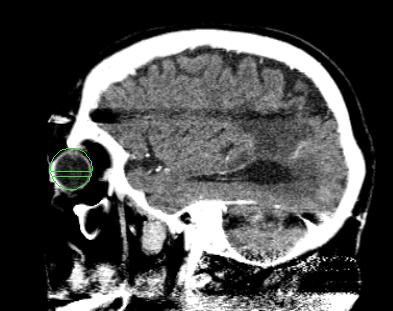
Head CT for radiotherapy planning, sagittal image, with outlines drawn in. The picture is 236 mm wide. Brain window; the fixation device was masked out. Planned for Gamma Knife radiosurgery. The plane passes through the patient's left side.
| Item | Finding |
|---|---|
| Green | the left eye |